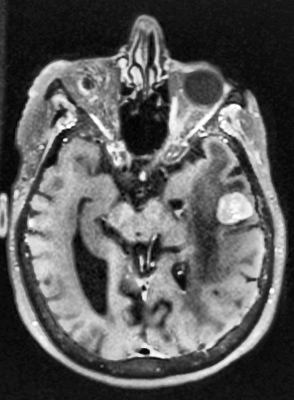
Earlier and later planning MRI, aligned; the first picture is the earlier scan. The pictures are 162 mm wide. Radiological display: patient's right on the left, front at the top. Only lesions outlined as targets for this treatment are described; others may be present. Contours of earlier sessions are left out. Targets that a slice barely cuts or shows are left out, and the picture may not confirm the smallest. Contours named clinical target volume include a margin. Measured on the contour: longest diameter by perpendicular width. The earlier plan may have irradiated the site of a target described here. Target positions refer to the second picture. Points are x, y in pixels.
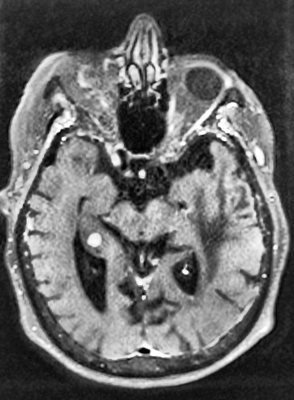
- New target on the later scan: a metastasis in the right hippocampus, 8 x 7 mm, position (92, 238). The earlier plan had no target at this site.